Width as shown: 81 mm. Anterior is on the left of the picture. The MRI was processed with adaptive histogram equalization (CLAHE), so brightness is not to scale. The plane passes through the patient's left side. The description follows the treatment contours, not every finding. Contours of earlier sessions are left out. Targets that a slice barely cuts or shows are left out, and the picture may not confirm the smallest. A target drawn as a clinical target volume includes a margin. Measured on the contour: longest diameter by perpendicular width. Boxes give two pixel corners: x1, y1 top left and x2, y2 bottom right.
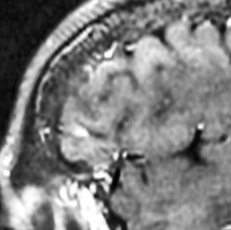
- Planning MRI of the brain, T1; sagittal slice, close-up.
- There is a metastasis in the left frontal lobe, 6 x 4 mm, at box x1=72 y1=126 x2=89 y2=137.